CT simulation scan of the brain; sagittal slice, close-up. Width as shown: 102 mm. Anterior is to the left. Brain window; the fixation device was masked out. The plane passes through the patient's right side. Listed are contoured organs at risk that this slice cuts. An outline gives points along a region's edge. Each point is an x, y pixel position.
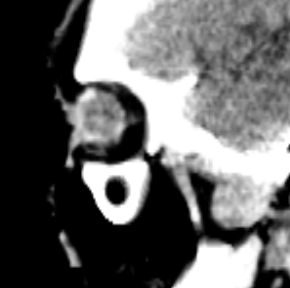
{"right eye": "outline 100,93 122,104 126,129 112,145 88,148 74,136 71,113 82,99"}